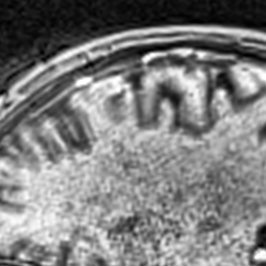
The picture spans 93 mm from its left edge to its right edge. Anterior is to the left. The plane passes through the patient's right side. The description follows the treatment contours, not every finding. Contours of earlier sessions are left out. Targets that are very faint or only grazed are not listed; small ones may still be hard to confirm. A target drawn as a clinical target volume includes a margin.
Sagittal image, close-up. T1-weighted brain MRI for radiotherapy planning. A metastasis of 13 x 12 mm lies in the right frontal lobe.